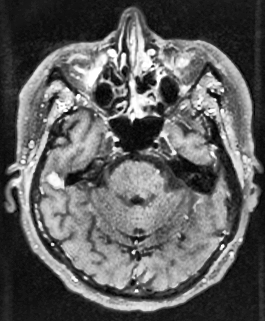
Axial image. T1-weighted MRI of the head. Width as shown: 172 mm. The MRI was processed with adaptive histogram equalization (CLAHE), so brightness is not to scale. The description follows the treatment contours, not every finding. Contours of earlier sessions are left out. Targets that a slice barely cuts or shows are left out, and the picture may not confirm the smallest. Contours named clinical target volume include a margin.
Findings: A metastasis of 16 x 11 mm lies in the right temporo-occipital region.
Impression: Metastasis in the right temporo-occipital region.